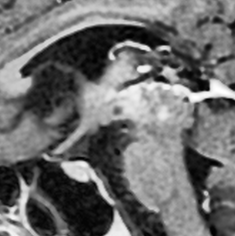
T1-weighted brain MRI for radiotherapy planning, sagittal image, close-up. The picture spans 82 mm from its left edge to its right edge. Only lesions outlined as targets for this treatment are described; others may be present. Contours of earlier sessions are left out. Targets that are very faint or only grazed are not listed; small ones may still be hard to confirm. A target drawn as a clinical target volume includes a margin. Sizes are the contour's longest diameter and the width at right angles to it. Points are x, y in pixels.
A tumor measures 30 x 19 mm; position: (136, 101).